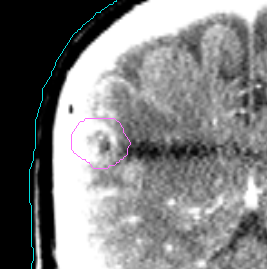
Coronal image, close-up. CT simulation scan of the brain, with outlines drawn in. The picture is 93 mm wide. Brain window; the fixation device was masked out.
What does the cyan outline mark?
The external contour of the head.
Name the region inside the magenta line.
The gross tumor volume (GTV) of a metastasis in the right parietal lobe.